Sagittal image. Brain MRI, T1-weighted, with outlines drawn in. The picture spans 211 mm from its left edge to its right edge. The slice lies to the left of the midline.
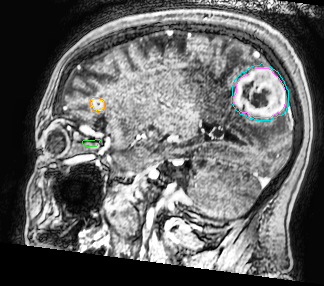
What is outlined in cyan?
The combined planning target volume of several targets.
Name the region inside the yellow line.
The gross tumor volume (GTV) of a metastasis in the left frontal lobe.
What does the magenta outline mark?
The planning target volume (PTV).
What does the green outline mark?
The left optic nerve.
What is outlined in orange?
The planning target volume (PTV).